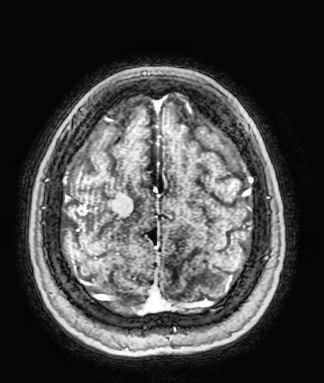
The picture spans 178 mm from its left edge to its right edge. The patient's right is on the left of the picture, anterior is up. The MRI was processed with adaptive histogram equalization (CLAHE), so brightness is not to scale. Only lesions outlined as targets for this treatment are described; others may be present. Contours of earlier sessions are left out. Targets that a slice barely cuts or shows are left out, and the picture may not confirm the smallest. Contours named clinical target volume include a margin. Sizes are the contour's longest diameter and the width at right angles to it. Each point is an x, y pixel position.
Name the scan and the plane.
Transverse image. T1-weighted brain MRI for radiotherapy planning.
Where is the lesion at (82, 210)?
A metastasis of 6 mm lies in the right frontal lobe.
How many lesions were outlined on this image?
Two.
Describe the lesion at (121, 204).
In the right frontal lobe, a metastasis of 13 x 12 mm.